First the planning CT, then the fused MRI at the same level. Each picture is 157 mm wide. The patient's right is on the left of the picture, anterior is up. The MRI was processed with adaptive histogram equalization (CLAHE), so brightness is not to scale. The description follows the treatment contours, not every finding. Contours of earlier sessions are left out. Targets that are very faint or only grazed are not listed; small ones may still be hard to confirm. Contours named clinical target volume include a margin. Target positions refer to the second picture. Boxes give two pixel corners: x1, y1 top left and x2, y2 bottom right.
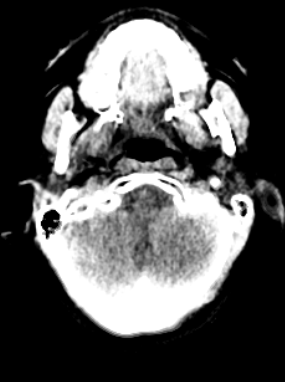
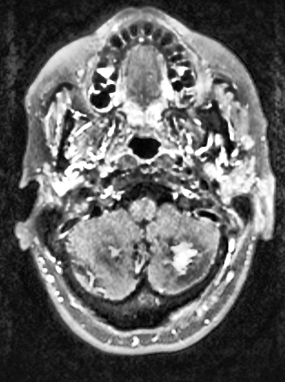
Findings: A metastasis in the right cerebellar hemisphere measures 7 x 6 mm; position: box x1=110 y1=245 x2=119 y2=256. There is a metastasis in the left cerebellar hemisphere, 19 x 14 mm, at box x1=174 y1=238 x2=200 y2=272.